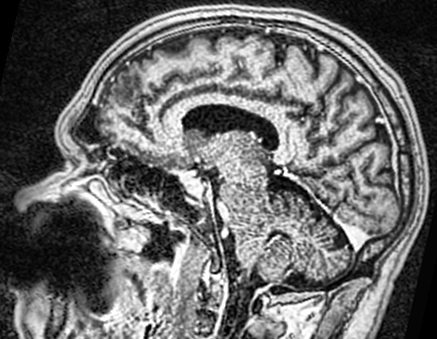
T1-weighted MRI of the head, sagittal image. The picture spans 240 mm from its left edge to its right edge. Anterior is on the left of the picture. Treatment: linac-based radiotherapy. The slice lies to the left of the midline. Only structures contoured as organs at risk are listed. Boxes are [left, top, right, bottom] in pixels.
- The left optic tract is at box [204, 170, 208, 177].
- Position of the optic chiasm: box [183, 169, 206, 177].
- Position of the brainstem: box [216, 169, 273, 283].